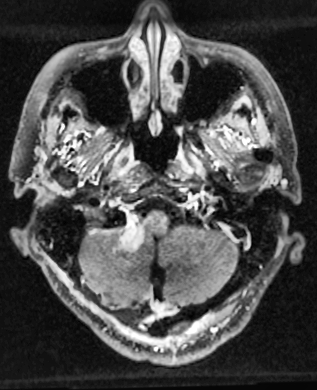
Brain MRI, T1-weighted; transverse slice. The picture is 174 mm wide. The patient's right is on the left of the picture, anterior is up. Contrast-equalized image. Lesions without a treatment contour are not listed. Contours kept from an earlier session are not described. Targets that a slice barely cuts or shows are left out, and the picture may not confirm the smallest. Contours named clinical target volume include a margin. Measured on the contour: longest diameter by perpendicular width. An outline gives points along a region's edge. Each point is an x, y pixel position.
Findings: A surgical cavity in the right posterior fossa, 22 x 14 mm: outline (130, 213) (137, 214) (146, 230) (143, 245) (135, 252) (125, 251) (120, 242).
Impression: Resection cavity in the right posterior fossa.